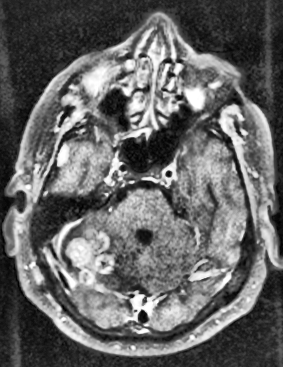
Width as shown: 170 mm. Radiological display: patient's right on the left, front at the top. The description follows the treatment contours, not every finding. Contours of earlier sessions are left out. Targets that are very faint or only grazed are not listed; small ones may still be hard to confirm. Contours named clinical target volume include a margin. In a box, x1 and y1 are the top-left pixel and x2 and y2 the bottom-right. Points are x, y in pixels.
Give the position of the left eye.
box x1=196 y1=58 x2=222 y2=83
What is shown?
Planning MRI of the brain, T1, transverse image.
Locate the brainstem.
box x1=115 y1=189 x2=173 y2=231
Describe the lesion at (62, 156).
A metastasis in the right temporal lobe measures 13 x 7 mm.